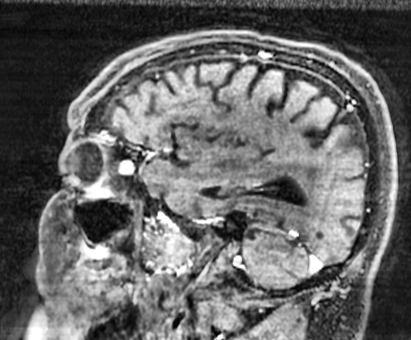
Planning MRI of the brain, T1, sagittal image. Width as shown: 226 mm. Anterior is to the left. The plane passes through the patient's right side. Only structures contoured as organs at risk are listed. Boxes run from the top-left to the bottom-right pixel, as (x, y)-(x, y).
Findings: Right lens: box (69, 161)-(74, 170). Right eye: box (63, 136)-(110, 181).